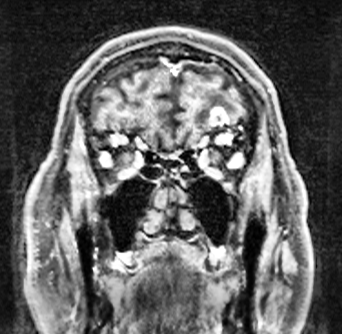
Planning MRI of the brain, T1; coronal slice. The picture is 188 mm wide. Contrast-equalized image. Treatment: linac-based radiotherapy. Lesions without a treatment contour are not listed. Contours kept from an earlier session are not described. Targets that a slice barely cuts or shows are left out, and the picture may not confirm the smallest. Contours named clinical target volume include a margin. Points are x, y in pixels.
Findings: There is a metastasis in the left frontal lobe, 13 x 12 mm, at (219, 119). Position of the left optic nerve: (215, 155). Position of the right optic nerve: (126, 156).
Impression: Metastasis in the left frontal lobe.